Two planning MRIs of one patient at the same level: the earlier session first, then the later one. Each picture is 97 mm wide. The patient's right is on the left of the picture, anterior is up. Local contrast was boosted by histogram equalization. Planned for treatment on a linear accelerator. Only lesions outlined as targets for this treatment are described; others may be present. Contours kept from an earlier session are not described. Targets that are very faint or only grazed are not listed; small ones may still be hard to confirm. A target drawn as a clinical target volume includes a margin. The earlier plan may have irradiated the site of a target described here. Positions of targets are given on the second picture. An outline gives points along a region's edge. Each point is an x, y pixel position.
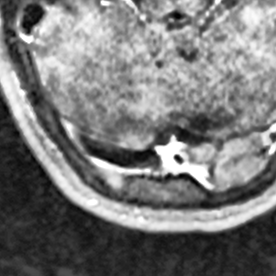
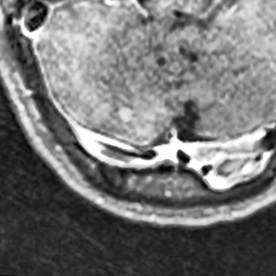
{"target 1": "new metastasis in the right cerebellar hemisphere, 4 mm, position outline 58,59 67,63 66,70 56,67, not a target earlier", "target 2": "new metastasis in the right cerebellar hemisphere, 5 mm, position outline 126,106 132,113 128,120 124,120 120,116 120,111, not a target earlier"}